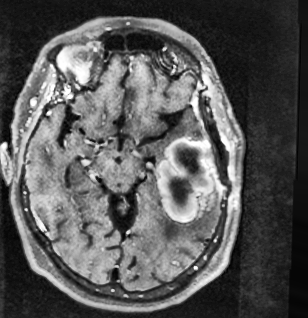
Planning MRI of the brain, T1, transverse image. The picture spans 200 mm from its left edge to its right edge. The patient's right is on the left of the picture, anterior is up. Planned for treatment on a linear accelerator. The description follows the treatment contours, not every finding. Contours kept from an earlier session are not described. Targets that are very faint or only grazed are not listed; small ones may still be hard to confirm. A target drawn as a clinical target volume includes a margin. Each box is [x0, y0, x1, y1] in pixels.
Findings: There is a clinical target volume in the left temporal lobe, 59 x 46 mm, at box [156, 136, 224, 222].
Impression: Clinical target volume in the left temporal lobe.